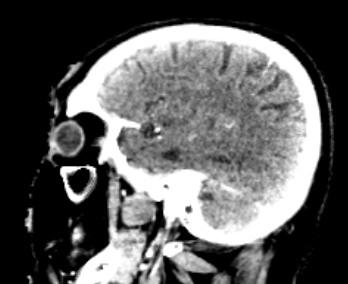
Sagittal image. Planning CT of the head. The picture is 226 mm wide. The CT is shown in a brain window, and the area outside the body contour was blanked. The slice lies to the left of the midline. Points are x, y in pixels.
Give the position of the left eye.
(67, 138)